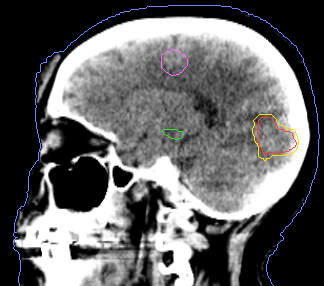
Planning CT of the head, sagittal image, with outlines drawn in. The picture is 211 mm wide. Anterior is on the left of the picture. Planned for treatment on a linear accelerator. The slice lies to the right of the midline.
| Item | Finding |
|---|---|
| Magenta | the gross tumor volume (GTV) of a metastasis in the right frontal lobe |
| Red | the gross tumor volume (GTV) of a metastasis in the right parieto-occipital region |
| Yellow | the combined planning target volume of several targets |
| Blue | the external contour of the head |
| Green | the brainstem |